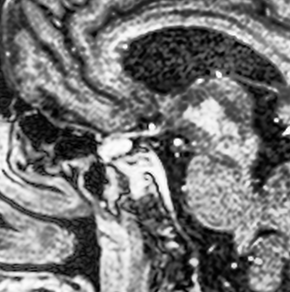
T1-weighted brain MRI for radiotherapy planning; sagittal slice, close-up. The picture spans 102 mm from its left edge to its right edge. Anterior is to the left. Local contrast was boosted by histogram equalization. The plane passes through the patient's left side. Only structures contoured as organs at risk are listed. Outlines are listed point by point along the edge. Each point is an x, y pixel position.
Findings: Left optic nerve: outline 113,134 126,134 129,135 130,139 128,141 119,141 114,147 105,146 104,141 108,140. Brainstem: outline 200,140 261,141 253,159 252,195 242,229 236,233 248,239 240,255 229,255 225,248 228,232 202,232 195,226 181,197 184,165. Position of the optic chiasm: outline 112,129 156,129 157,133 156,135 112,135.